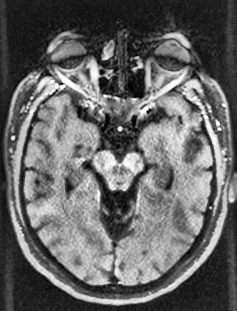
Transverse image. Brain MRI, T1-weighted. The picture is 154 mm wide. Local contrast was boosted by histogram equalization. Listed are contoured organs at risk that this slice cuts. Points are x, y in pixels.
- Position of the right eye: (70, 57).
- The brainstem is at (119, 175).
- Left eye: (171, 56).
- The left optic nerve appears in 2 pieces: (140, 104); (155, 86).